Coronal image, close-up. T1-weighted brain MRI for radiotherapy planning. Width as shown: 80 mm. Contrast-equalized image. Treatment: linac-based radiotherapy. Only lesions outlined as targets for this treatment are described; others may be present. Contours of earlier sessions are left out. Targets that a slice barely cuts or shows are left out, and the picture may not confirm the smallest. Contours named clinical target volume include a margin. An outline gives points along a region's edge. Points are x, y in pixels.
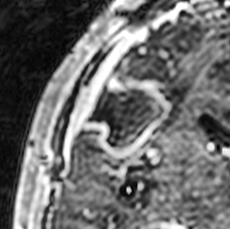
A tumor in the right frontoparietal region measures 52 x 34 mm; position: outline (131, 54) (161, 54) (188, 77) (192, 115) (174, 141) (132, 164) (78, 169) (67, 161) (69, 137) (93, 110) (102, 72).